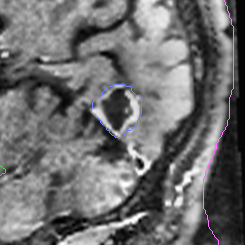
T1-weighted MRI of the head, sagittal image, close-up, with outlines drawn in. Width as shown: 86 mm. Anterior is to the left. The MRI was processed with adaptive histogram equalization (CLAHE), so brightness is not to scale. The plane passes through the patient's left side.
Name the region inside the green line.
The brainstem.
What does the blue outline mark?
The gross tumor volume (GTV) of a metastasis on the left.
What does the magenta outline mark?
The external contour of the head.